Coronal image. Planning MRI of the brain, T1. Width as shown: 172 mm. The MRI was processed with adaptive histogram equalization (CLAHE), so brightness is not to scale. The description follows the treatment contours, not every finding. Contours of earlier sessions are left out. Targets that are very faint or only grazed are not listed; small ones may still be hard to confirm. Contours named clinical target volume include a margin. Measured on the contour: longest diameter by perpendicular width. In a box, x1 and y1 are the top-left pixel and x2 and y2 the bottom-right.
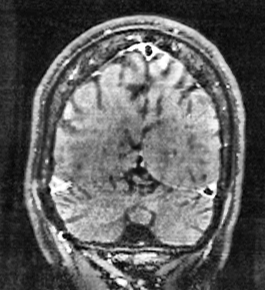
{"target": "metastasis in the left parietal lobe, 9 x 8 mm, box x1=159 y1=58 x2=170 y2=70"}